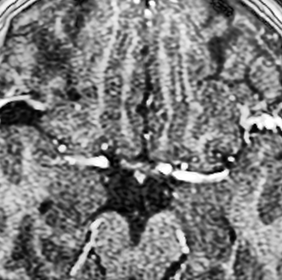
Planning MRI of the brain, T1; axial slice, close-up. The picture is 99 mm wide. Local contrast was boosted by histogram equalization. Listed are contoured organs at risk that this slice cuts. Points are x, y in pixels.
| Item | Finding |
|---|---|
| Optic chiasm | (146, 165) |